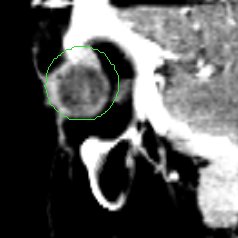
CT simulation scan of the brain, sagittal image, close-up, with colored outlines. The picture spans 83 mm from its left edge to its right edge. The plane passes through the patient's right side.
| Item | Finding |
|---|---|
| Green | the right eye |